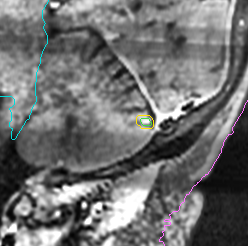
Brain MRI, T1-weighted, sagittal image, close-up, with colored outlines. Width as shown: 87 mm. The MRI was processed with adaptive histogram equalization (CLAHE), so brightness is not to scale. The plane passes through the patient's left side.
- Green: the gross tumor volume (GTV) of a metastasis in the left cerebellar hemisphere.
- Yellow: the planning target volume (PTV).
- Cyan: the brainstem.
- Magenta: the external contour of the head.